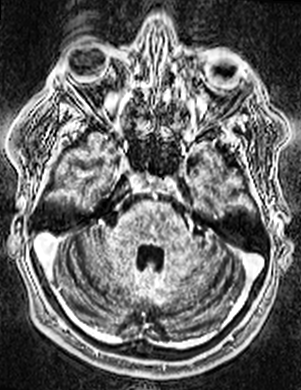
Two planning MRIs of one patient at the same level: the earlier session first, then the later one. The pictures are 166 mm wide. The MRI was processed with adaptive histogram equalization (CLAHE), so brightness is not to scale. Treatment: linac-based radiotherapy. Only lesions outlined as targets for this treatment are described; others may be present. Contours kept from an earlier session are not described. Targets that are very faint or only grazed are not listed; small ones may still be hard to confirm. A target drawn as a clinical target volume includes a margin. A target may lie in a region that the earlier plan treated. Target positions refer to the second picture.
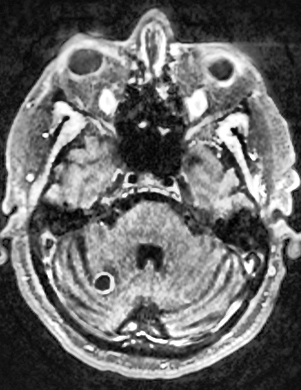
On the later scan a metastasis in the right cerebellar hemisphere was outlined as a new target, 13 mm; the earlier plan had no target here.